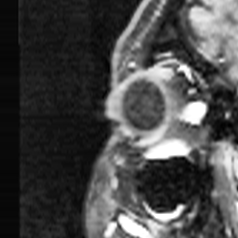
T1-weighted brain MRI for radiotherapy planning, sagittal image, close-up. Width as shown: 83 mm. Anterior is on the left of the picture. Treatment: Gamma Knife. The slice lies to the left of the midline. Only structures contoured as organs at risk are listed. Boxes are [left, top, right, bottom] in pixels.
{"left eye": "box [108, 76, 172, 139]"}